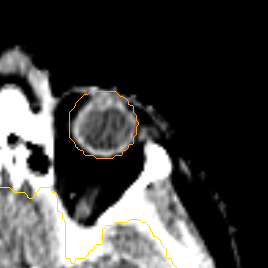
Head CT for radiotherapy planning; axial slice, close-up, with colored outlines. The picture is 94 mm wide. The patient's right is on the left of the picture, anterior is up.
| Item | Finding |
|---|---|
| Orange | the left eye |
| Yellow | the brain |